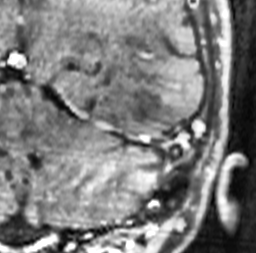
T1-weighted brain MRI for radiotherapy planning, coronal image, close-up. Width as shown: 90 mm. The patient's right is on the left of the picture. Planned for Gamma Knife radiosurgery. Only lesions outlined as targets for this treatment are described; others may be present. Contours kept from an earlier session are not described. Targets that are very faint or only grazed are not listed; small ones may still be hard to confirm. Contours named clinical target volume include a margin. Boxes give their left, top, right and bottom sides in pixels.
Findings: A metastasis in the left temporal lobe, 4 mm: box left=160, top=96, right=171, bottom=102.
Impression: Metastasis in the left temporal lobe.